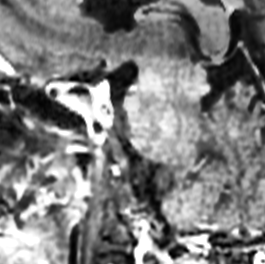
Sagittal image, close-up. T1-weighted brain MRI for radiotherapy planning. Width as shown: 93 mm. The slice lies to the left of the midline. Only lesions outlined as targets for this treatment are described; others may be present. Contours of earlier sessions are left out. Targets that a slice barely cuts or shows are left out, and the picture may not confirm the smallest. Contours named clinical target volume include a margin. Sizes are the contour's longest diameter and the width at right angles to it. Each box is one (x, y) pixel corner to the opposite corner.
{"target": "metastasis in the brainstem, 6 mm, box (123, 98) to (140, 111)"}